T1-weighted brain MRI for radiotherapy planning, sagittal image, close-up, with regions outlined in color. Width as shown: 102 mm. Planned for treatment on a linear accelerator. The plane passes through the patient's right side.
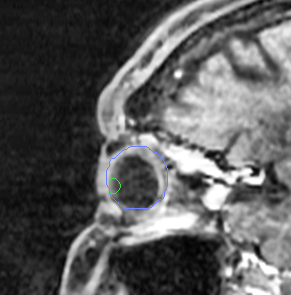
- Green: the right lens.
- Blue: the right eye.